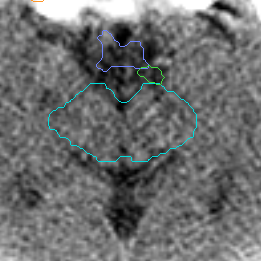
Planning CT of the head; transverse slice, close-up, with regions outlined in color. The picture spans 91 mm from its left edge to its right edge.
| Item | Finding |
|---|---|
| Orange | the brain |
| Blue | the optic chiasm |
| Cyan | the brainstem |
| Green | the left optic tract |